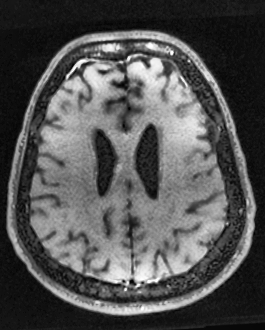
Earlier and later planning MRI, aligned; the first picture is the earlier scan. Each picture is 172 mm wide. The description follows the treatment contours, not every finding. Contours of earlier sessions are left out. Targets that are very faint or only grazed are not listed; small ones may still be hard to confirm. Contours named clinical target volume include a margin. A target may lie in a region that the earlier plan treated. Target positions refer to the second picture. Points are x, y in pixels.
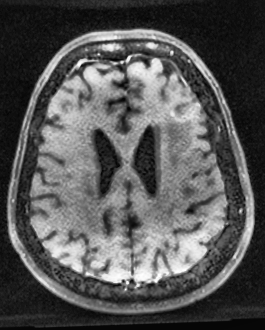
- Target on the later scan only: a metastasis in the left frontal lobe, 3 mm, position (171, 115).